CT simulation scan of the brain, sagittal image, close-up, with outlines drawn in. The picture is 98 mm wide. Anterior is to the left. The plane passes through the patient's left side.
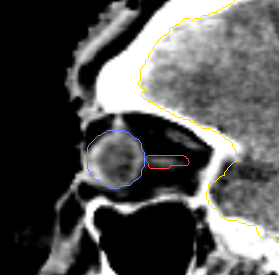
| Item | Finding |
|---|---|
| Blue | the left eye |
| Red | the left optic nerve |
| Yellow | the brain |